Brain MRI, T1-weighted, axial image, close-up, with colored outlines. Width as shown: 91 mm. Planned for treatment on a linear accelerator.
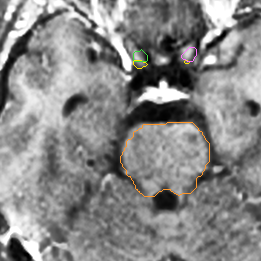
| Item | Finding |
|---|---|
| Yellow | the optic chiasm |
| Magenta | the left optic nerve |
| Orange | the brainstem |
| Green | the right optic nerve |